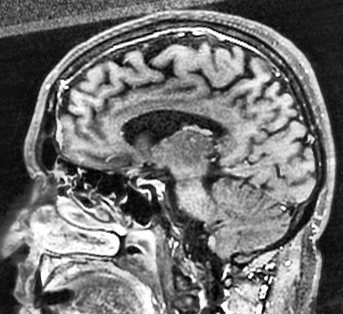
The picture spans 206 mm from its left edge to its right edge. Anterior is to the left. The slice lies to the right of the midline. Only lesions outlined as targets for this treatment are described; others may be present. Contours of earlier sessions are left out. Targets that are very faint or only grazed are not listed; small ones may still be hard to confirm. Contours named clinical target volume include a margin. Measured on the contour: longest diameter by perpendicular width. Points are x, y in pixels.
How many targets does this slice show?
Two.
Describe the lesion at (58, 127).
A metastasis of 21 x 5 mm lies in the right frontal lobe.
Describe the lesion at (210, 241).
A metastasis of 7 x 4 mm lies in the right cerebellopontine region.
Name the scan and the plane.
T1-weighted MRI of the head, sagittal image.